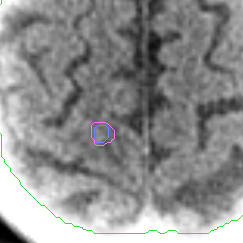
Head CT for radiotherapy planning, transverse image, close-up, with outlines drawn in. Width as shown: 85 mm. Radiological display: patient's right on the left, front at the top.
{"blue": "the gross tumor volume (GTV) of a metastasis in the right frontal lobe", "magenta": "the planning target volume (PTV)", "green": "the brain"}